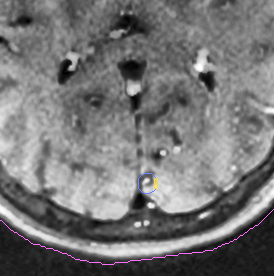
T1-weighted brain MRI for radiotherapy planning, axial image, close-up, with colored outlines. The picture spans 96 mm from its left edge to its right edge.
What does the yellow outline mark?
A prescription isodose surface of an earlier Gamma Knife session.
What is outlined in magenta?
The external contour of the head.
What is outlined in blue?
A prescription isodose surface of an earlier Gamma Knife session.